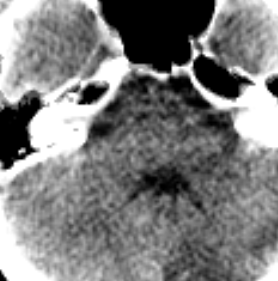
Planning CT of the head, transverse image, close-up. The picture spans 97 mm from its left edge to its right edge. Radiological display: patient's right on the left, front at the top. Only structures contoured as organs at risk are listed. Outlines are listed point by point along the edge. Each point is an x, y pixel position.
Position of the left cochlea: outline 253,93 265,93 268,97 265,102 260,102 253,99. Position of the brainstem: outline 165,91 181,93 210,124 203,169 126,169 114,154 109,132 121,106 134,93.